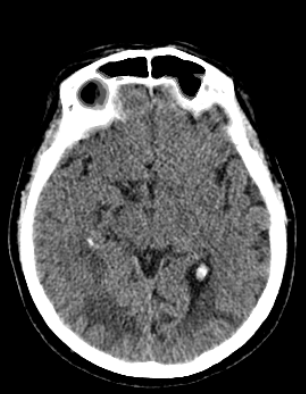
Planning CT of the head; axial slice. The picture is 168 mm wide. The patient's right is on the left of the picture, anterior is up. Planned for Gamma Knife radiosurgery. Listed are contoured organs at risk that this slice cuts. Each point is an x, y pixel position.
Findings: Position of the brainstem: (167, 226).